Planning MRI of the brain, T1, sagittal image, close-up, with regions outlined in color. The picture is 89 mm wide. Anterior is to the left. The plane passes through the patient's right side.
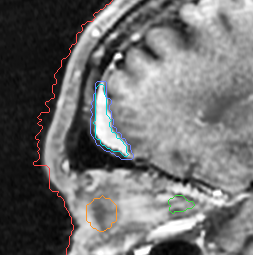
{"cyan": "the gross tumor volume (GTV) of a metastasis in the right frontal lobe", "blue": "the planning target volume (PTV)", "orange": "the right eye", "red": "the external contour of the head", "green": "the right optic nerve"}